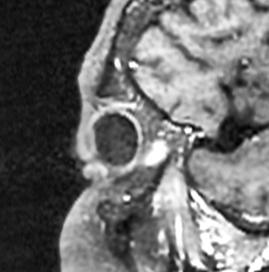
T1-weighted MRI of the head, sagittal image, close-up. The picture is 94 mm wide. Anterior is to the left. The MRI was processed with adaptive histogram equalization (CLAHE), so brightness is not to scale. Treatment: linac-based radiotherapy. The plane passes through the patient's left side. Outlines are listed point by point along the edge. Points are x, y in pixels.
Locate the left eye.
outline 113,107 129,110 147,131 144,151 123,169 102,166 83,142 93,119